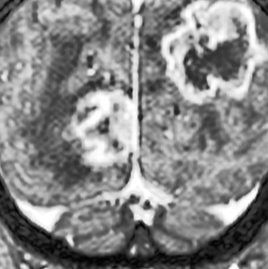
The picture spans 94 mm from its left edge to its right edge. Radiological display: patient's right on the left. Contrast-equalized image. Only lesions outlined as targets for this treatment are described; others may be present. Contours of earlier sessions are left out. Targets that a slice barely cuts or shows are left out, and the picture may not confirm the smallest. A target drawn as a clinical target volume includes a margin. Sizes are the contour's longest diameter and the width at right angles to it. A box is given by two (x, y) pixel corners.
T1-weighted brain MRI for radiotherapy planning, coronal image, close-up. A metastasis in the right parieto-occipital region, 30 x 25 mm: box (68, 90)-(138, 171).